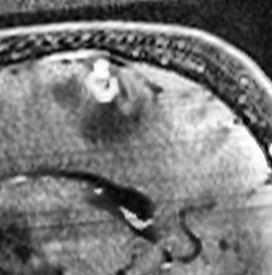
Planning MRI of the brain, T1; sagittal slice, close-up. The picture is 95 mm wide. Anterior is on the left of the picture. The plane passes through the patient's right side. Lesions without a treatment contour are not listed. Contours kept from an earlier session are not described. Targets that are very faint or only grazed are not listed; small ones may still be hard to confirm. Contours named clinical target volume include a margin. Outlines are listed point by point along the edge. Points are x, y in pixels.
- A metastasis in the right frontal lobe, 14 x 11 mm: outline (94, 62) (108, 62) (112, 68) (110, 75) (114, 76) (118, 84) (117, 93) (105, 102) (99, 102) (87, 88) (86, 78) (90, 70) (95, 69).